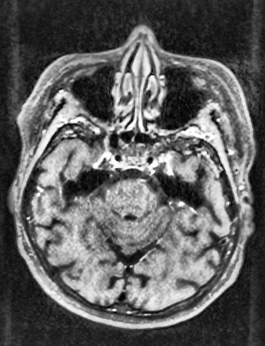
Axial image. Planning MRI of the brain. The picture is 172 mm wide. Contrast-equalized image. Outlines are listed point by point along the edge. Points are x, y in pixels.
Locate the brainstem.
outline 121,180 145,180 159,198 159,210 144,216 134,213 125,216 107,207 107,191